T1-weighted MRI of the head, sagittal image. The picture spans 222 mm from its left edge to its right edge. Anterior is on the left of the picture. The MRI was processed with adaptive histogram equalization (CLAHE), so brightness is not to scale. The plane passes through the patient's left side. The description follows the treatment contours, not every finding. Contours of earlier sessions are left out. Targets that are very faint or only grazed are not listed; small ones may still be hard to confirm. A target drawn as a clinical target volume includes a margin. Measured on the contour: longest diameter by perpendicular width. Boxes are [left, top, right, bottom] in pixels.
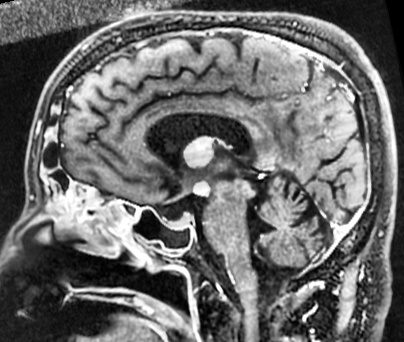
A tumor in or next to the ventricles, 23 x 16 mm: box [182, 136, 223, 167]. There is a tumor on the left, 10 x 9 mm, at box [193, 179, 211, 196].